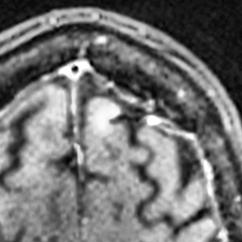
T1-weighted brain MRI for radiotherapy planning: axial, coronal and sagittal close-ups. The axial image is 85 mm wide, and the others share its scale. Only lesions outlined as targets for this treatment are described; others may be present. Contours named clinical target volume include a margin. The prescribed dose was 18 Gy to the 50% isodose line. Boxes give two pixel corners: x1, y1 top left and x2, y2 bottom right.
Axial: 9 mm across and 11 mm from front to back, box x1=96 y1=105 x2=121 y2=135.
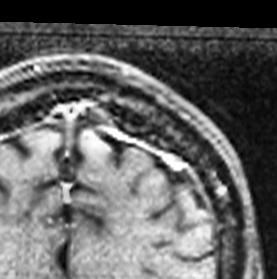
Coronal: 8 mm wide and 7 mm high, box x1=89 y1=136 x2=112 y2=156.
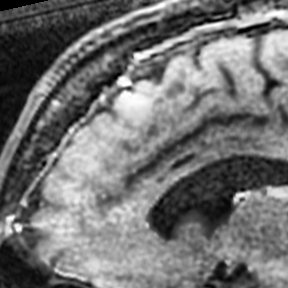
Sagittal: 9 mm from front to back and 7 mm high, box x1=123 y1=94 x2=150 y2=115.
Findings: Target: a metastasis in the left superior frontal lobe, 9 x 11 x 8 mm (transverse, anteroposterior, craniocaudal), 0.23 mL.